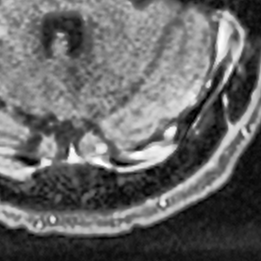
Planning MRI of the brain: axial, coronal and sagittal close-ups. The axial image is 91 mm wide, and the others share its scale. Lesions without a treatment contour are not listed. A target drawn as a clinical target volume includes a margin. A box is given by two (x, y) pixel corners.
Axial: 4 mm across and 4 mm from front to back, box (97, 144)-(109, 155).
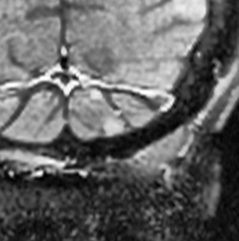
Coronal: 4 mm wide and 2 mm high.
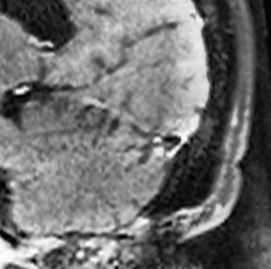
Sagittal: 4 mm from front to back and 2 mm high.
Findings: Target: a metastasis in the left posterior fossa, 4 x 4 x 2 mm (transverse, anteroposterior, craniocaudal), 0.02 mL.